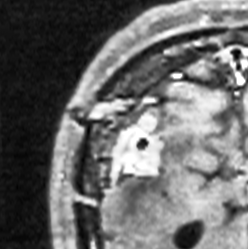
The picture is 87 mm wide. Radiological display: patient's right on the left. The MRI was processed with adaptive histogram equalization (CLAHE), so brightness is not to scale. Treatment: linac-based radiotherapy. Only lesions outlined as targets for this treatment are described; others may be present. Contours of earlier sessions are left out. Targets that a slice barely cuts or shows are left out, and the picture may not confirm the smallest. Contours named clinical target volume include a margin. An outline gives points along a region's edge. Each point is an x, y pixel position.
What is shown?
Coronal image, close-up. T1-weighted brain MRI for radiotherapy planning.
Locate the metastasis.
There is a metastasis in the right parietal lobe, 8 mm, at outline 146,116 154,116 160,126 157,136 140,135 138,125.